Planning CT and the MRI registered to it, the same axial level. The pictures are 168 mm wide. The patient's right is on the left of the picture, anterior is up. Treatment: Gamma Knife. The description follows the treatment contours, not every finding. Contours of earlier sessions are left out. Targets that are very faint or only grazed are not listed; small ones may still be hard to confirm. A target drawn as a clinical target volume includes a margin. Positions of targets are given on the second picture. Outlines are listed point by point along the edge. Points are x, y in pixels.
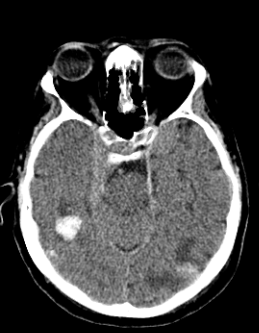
Position of the brainstem: outline 131,172 143,176 150,191 135,215 129,212 121,216 108,202 106,187 113,176.
Right eye: outline 71,44 84,48 91,56 89,71 79,79 61,75 55,65 61,50.
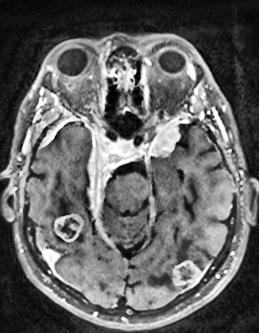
A metastasis in the right temporal lobe measures 20 x 18 mm; position: outline 70,214 78,214 85,224 78,237 67,243 56,234 53,222. A metastasis on the left measures 20 x 18 mm; position: outline 183,262 192,262 202,273 199,282 192,288 176,287 172,281 173,269.